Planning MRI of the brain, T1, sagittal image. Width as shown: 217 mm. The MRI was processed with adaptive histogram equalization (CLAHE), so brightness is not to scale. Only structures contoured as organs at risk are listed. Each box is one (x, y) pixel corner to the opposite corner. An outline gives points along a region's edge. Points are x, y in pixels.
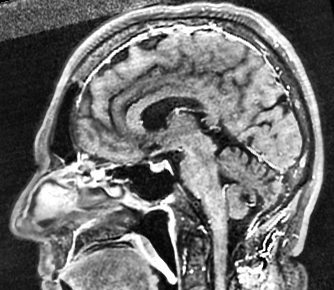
Brainstem: box (174, 140) to (223, 223). The optic chiasm is at outline 158,154 159,155 155,161 150,161 151,158 153,158.